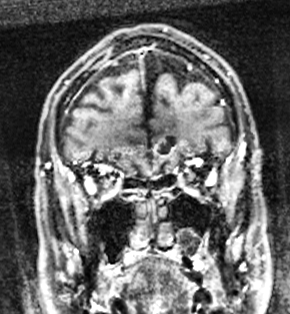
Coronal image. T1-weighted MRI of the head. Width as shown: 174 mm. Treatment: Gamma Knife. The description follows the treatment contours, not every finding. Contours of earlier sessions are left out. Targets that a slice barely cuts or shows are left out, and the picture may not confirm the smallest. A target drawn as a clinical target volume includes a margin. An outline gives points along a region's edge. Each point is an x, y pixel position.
There is a metastasis in the left frontal lobe, 17 x 12 mm, at outline 165,135 177,135 178,141 172,153 170,155 162,156 154,151 154,145 158,138. Right optic nerve: outline 102,180 107,180 107,182 106,183 103,183 103,182.